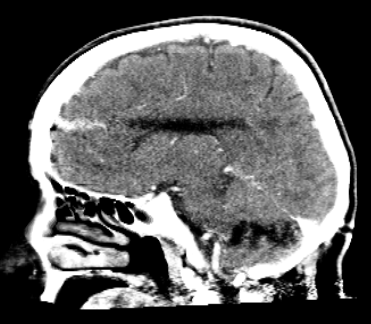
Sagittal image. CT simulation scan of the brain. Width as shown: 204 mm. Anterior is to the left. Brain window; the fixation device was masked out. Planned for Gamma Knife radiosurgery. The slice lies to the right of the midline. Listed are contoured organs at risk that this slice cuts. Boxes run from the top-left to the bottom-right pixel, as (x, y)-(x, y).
Findings: The right optic nerve is at box (130, 195)-(144, 200).